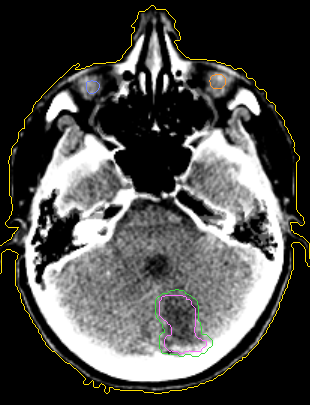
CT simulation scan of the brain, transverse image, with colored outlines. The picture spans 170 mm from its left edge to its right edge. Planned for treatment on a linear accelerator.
- Magenta: the target contour of a resection cavity in the left posterior fossa.
- Green: the combined planning target volume of several targets.
- Orange: the left eye.
- Blue: the right eye.
- Yellow: the external contour of the head.